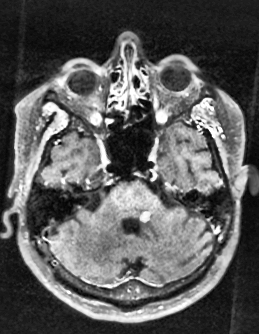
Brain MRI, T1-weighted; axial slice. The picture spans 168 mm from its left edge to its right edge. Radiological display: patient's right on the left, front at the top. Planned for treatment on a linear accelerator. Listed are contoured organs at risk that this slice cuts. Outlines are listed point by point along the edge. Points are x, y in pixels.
The left lens is at outline 174,63 178,64 178,67 171,67 170,65. Left eye: outline 176,59 190,62 197,69 195,86 182,96 166,94 157,81 159,66. The right eye is at outline 76,56 104,70 101,86 88,97 73,94 63,82 66,64. The brainstem is at outline 133,183 153,188 162,205 155,214 115,216 108,212 105,197 109,192 117,185.